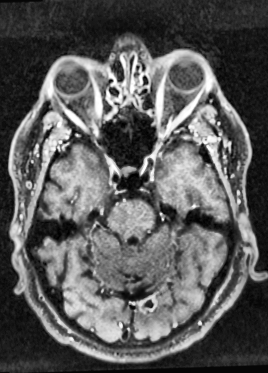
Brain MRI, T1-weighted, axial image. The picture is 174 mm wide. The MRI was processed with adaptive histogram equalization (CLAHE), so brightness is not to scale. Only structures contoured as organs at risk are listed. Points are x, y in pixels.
Right lens: (71, 66). The brainstem is at (132, 218). Position of the right eye: (78, 77). The left eye is at (180, 70). Left lens: (183, 60).